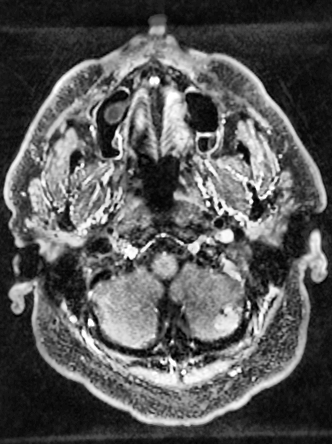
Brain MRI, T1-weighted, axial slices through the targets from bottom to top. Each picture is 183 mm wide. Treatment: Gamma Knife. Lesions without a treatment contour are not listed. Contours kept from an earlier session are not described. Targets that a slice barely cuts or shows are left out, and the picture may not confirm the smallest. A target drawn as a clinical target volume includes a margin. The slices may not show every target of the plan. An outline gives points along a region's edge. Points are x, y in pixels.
A metastasis in the left cerebellar hemisphere measures 17 x 14 mm.
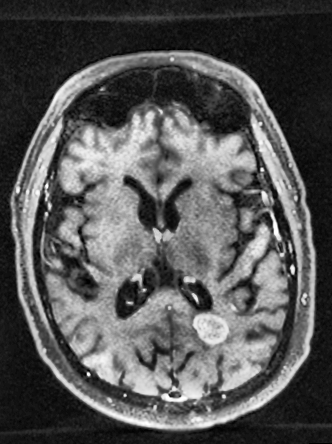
A metastasis in the left parietal lobe measures 21 x 17 mm; position: outline (204, 312) (226, 319) (230, 331) (224, 342) (211, 345) (200, 339) (193, 322) (197, 315).
Findings: Two targets were outlined, 3.9 mL in all. Largest target: metastasis in the left parietal lobe, 2.8 mL.